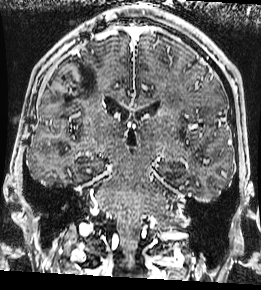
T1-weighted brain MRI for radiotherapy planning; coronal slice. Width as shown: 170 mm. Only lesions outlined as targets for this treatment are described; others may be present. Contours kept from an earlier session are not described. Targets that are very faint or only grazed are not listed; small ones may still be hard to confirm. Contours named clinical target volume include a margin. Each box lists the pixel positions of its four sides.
Findings: There is a tumor in the right frontoparietal region, 22 x 21 mm, at box left=51, top=63, right=83, bottom=95. The brainstem is at box left=98, top=150, right=161, bottom=242.
Impression: Tumor in the right frontoparietal region.